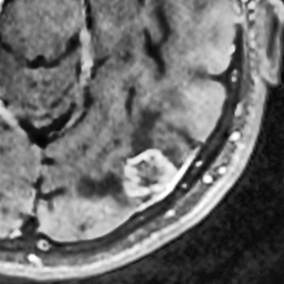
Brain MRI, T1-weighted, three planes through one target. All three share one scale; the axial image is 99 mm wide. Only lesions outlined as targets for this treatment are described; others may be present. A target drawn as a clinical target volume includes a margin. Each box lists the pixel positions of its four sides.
Axial: 19 mm across and 18 mm from front to back.
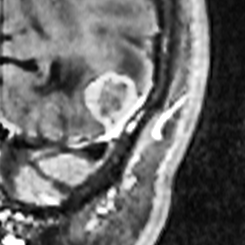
Coronal: 20 mm wide and 19 mm high, box left=83, top=74, right=141, bottom=128.
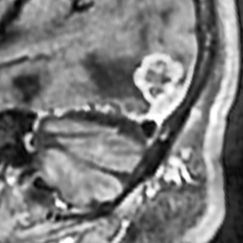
Sagittal: 17 mm from front to back and 19 mm high, box left=137, top=55, right=185, bottom=109.
{"target": "metastasis on the left, 20 x 18 x 20 mm, 2.8 mL"}